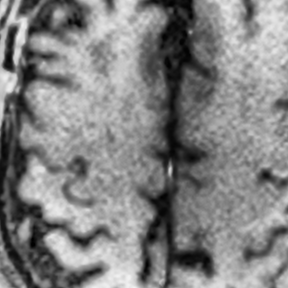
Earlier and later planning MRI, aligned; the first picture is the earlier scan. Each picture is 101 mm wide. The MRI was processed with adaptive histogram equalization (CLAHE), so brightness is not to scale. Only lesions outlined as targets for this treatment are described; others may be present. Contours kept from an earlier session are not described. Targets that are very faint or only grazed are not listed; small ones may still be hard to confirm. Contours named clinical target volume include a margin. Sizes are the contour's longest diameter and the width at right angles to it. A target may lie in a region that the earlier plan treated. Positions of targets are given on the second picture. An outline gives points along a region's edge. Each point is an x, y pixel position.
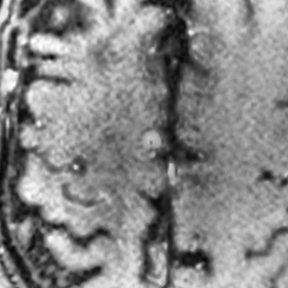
Findings: New target on the later scan: a metastasis on the right, 8 mm, position outline 150,130 160,136 161,147 144,151 139,143 141,137; outline 149,152 154,154 152,160 147,159 147,153. The earlier plan had no target at this site.